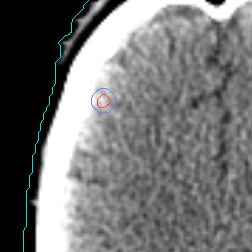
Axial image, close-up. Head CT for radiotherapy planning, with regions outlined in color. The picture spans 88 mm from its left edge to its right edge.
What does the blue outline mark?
The planning target volume (PTV).
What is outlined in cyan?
The external contour of the head.
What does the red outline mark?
The gross tumor volume (GTV) of a metastasis in the right frontal lobe.